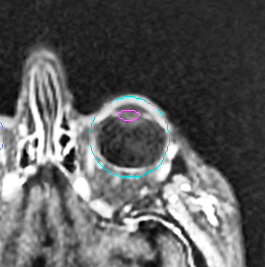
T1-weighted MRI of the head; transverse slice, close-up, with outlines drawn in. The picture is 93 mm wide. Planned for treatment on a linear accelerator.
- Cyan: the left eye.
- Magenta: the left lens.
- Blue: the right eye.